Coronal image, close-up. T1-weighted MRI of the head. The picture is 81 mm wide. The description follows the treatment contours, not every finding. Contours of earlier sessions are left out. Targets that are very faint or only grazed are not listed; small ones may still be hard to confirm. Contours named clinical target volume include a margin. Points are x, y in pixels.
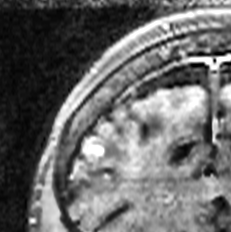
A metastasis in the right frontal lobe, 6 x 4 mm: (94, 148).